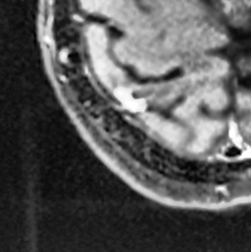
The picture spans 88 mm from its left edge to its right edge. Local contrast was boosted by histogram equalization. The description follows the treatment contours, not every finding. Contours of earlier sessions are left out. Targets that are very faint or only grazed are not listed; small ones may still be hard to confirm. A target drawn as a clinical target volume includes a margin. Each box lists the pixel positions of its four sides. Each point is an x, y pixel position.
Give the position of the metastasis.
A metastasis in the right postcentral gyrus measures 13 x 7 mm; position: box left=114, top=85, right=146, bottom=112.
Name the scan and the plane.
T1-weighted brain MRI for radiotherapy planning; transverse slice, close-up.